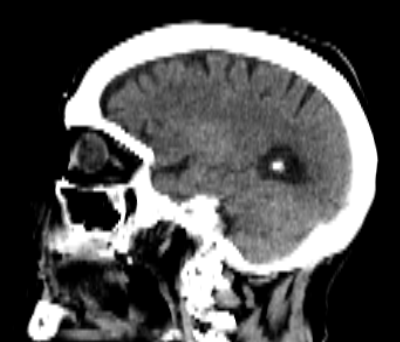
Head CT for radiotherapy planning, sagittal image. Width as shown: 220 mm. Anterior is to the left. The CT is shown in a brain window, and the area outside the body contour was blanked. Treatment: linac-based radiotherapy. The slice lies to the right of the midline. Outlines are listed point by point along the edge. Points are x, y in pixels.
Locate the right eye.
outline 80,137 90,137 91,140 97,140 102,148 102,162 98,170 93,173 76,173 69,166 68,148 73,140 78,140